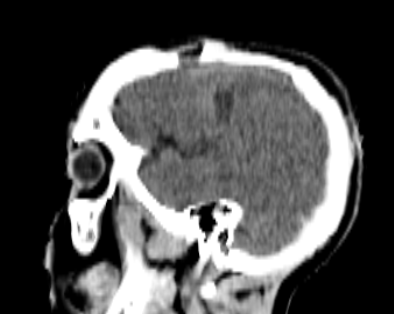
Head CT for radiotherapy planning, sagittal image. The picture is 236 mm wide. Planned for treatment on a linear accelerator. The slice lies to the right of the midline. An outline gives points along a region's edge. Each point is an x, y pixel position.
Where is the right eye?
outline (75, 149) (96, 149) (102, 155) (105, 172) (95, 186) (75, 186) (77, 181) (69, 176) (69, 159)